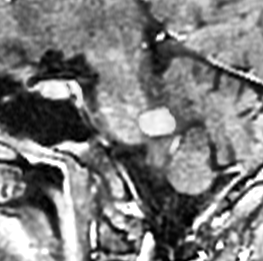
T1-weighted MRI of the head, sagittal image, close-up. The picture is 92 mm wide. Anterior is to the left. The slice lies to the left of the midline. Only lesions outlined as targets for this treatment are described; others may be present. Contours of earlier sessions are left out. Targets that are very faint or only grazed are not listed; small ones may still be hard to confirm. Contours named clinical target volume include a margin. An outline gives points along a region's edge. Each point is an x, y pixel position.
Findings: There is a metastasis in the left posterior fossa, 14 x 12 mm, at outline 156,108 164,108 171,117 174,122 174,133 158,139 147,139 140,136 136,127 137,122 149,111.
Impression: Metastasis in the left posterior fossa.